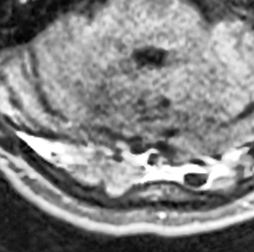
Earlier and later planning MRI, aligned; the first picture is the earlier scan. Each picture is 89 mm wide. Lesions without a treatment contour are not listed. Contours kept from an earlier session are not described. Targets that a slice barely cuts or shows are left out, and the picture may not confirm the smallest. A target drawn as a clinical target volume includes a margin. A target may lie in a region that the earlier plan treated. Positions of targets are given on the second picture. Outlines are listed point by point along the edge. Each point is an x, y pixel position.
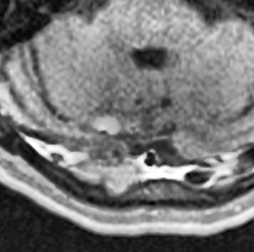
Findings: On the later scan a metastasis in the right cerebellar hemisphere was outlined as a new target, 8 x 6 mm, position outline (101, 117) (109, 117) (117, 121) (115, 135) (97, 127) (97, 121); the earlier plan had no target here.